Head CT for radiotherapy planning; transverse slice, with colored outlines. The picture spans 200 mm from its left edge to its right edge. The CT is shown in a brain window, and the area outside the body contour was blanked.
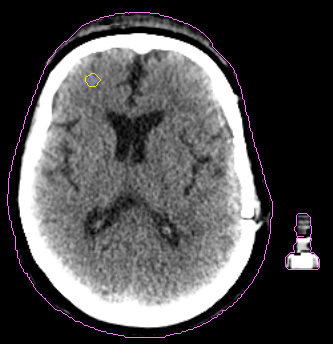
{"blue": "the gross tumor volume (GTV) of a metastasis in the right frontal lobe", "yellow": "the planning target volume (PTV)", "magenta": "the external contour of the head"}